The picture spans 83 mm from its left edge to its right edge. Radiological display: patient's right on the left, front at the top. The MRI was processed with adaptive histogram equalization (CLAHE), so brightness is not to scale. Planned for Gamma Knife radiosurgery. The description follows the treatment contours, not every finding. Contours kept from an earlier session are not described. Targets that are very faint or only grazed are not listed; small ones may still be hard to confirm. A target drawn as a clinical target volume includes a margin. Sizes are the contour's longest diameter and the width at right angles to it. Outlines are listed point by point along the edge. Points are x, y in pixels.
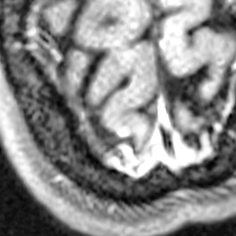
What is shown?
Brain MRI, T1-weighted; transverse slice, close-up.
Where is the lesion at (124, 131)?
A metastasis of 4 mm lies in the right frontoparietal region.